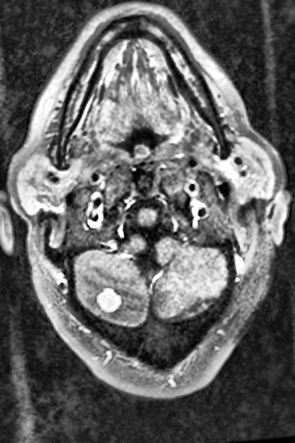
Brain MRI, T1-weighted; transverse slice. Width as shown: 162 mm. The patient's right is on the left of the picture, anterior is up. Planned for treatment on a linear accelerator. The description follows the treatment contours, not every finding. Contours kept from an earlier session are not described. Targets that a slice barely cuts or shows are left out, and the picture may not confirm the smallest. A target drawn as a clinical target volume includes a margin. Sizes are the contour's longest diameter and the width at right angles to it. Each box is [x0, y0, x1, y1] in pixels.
A metastasis in the right cerebellar hemisphere measures 14 mm; position: box [98, 287, 121, 311].